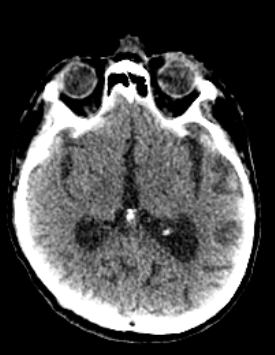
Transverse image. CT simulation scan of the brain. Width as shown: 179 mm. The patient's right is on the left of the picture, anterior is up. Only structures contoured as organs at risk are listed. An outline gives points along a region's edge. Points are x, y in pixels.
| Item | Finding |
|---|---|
| Left lens | outline 171,61 183,61 186,67 168,68 168,63 |
| Right eye | outline 74,60 91,65 96,72 96,87 83,99 69,96 59,86 61,71 |
| Left eye | outline 170,58 186,60 195,69 198,81 188,96 169,98 158,87 158,69 |
| Right lens | outline 72,64 80,64 82,68 79,71 70,71 69,68 |